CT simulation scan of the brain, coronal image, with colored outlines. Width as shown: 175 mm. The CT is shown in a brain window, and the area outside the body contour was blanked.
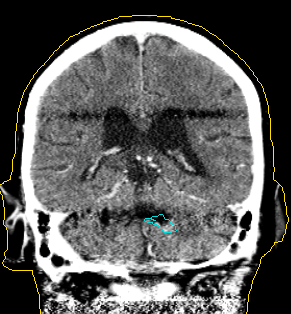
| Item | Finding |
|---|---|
| Cyan | the gross tumor volume (GTV) of a tumor in the left cerebellar hemisphere |
| Yellow | the external contour of the head |